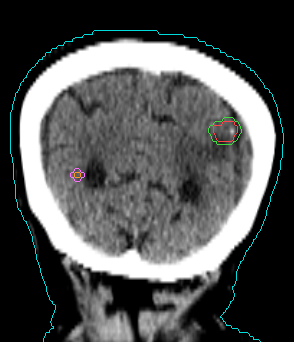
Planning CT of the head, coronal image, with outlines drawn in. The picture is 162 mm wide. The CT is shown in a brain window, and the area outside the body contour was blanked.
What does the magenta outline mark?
The planning target volume (PTV).
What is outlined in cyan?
The external contour of the head.
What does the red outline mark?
The gross tumor volume (GTV) of a metastasis in the left parietal lobe.
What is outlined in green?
The planning target volume (PTV).
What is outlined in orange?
The gross tumor volume (GTV) of a metastasis in the right temporal lobe.